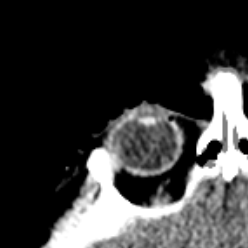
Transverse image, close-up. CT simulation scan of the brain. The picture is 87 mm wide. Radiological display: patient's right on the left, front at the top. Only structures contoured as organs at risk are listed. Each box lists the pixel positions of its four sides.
Right eye: box left=114, top=104, right=183, bottom=170.